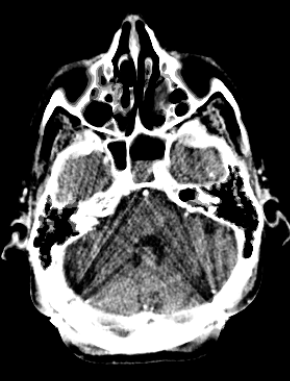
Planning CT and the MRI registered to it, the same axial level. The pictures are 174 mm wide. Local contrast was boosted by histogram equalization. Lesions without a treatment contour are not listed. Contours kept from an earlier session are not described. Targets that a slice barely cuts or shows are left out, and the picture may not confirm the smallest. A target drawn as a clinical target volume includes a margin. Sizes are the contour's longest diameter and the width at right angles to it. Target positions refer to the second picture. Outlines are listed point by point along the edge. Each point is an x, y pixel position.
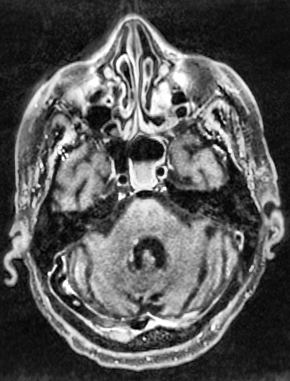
A tumor in the right posterior fossa measures 7 x 4 mm; position: outline (130, 247) (133, 247) (133, 259) (128, 258); outline (138, 237) (139, 241) (135, 243) (133, 240).